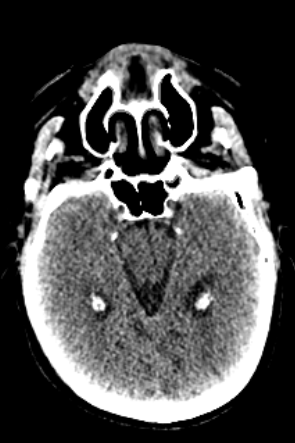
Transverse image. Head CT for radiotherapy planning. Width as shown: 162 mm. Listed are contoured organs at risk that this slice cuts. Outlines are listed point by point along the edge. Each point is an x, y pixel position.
{"brainstem": "outline 148,229 168,233 173,253 160,281 140,285 132,269 122,264 119,249 127,234"}